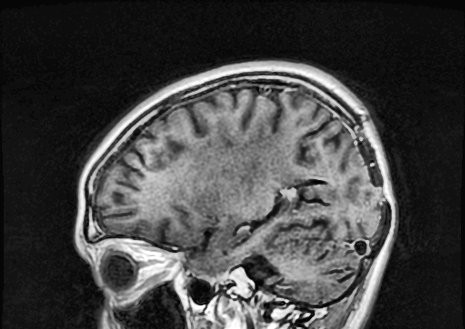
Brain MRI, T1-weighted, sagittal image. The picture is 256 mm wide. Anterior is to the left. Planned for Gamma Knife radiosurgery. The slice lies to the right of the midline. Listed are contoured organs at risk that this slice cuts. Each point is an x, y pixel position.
Findings: Right eye: (119, 273). Right optic nerve: (143, 265).